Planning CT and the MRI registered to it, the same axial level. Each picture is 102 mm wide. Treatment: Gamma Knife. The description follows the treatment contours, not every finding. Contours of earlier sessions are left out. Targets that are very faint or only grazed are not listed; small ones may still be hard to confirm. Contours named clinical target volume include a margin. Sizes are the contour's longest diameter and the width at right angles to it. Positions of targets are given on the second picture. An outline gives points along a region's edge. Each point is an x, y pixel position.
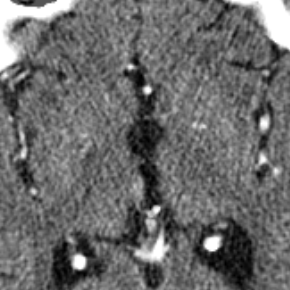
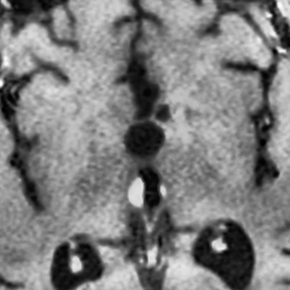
{"target 1": "tumor in or next to the ventricles, 10 x 6 mm, outline 136,176 144,177 144,200 140,205 136,205 128,196 130,182", "target 2": "tumor on the left, 5 mm, outline 160,182 166,182 168,193 165,196 160,194"}